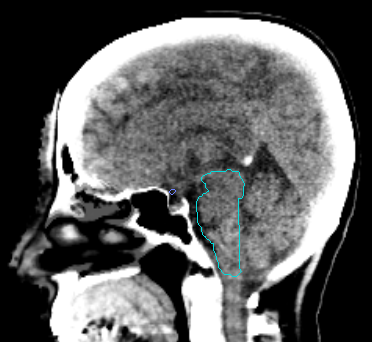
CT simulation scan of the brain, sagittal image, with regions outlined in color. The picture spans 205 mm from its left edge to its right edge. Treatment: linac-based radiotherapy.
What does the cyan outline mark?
The brainstem.
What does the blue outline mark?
The optic chiasm.